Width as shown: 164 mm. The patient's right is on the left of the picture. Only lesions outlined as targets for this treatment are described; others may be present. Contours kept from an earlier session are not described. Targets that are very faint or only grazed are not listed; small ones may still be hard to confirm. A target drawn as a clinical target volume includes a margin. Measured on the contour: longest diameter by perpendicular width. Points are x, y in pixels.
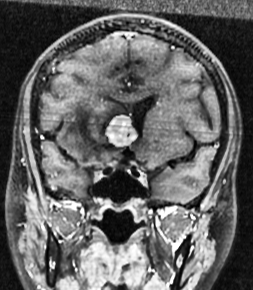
T1-weighted brain MRI for radiotherapy planning, coronal image. A metastasis in or next to the ventricles, 21 x 19 mm: (120, 132).